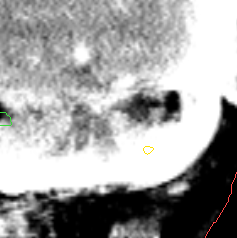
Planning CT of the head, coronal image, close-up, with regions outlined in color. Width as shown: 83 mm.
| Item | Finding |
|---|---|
| Yellow | the gross tumor volume (GTV) of a metastasis in the left cerebellar hemisphere |
| Green | the gross tumor volume (GTV) of a metastasis in the right cerebellar hemisphere |
| Red | the external contour of the head |